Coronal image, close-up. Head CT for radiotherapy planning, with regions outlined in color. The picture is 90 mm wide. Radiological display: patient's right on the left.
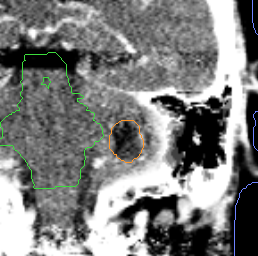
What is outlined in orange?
The gross tumor volume (GTV) of a metastasis in the left cerebellar hemisphere.
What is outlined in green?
The brainstem.
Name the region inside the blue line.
The external contour of the head.